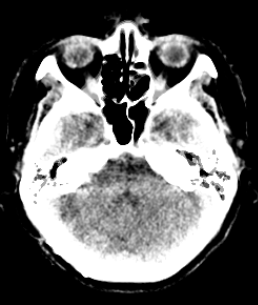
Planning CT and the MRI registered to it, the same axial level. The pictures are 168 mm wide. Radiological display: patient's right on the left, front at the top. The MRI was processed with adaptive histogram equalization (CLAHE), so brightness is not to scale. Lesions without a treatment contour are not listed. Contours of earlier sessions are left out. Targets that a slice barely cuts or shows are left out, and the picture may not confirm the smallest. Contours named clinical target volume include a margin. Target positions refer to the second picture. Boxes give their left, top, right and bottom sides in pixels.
Brainstem: box left=106, top=159, right=149, bottom=196.
The right eye is at box left=63, top=39, right=92, bottom=66.
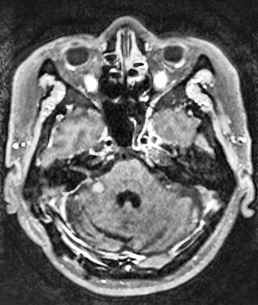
- A metastasis in the right cerebellar hemisphere, 6 mm: box left=94, top=183, right=103, bottom=191.